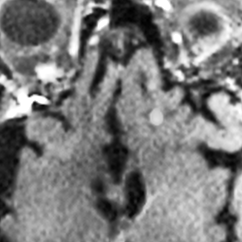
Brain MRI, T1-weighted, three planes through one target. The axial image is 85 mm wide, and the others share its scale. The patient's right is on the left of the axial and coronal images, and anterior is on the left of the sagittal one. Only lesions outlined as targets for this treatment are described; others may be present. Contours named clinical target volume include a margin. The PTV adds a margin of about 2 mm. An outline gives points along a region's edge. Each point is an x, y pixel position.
Axial: 4 mm across and 5 mm from front to back, outline (154, 110) (162, 113) (161, 124) (154, 124) (151, 121) (151, 113).
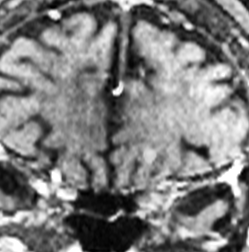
Coronal: 5 mm wide and 6 mm high, outline (147, 146) (153, 147) (157, 157) (156, 164) (146, 162) (144, 153).
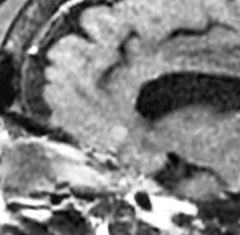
Sagittal: 5 mm from front to back and 6 mm high, outline (118, 123) (126, 125) (126, 134) (122, 141) (116, 141) (113, 135) (113, 129).
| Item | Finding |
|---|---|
| Target | metastasis in the left frontal lobe, 5 x 5 x 6 mm, 0.07 mL |